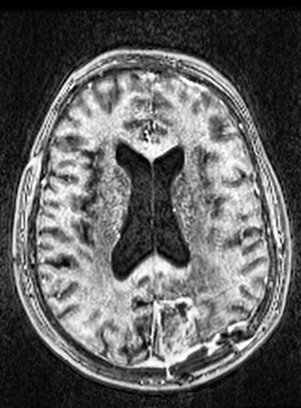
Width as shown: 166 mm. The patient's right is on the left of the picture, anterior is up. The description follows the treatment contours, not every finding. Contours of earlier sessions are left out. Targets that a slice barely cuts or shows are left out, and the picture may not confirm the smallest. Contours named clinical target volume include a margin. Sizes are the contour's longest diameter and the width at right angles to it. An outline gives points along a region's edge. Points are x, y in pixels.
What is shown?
T1-weighted MRI of the head; axial slice.
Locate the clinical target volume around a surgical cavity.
A clinical target volume around a surgical cavity in the left parieto-occipital region, 40 x 32 mm: outline 156,296 190,296 208,310 206,321 195,332 195,358 178,366 161,362 155,335.